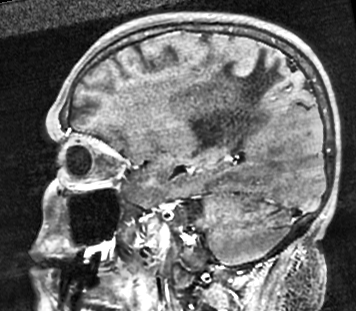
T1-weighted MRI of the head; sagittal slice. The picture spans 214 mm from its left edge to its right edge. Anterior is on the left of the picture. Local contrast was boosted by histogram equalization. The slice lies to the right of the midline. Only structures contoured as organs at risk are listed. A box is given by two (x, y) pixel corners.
Right optic nerve: box (97, 158)-(117, 167). The right eye is at box (59, 141)-(99, 182).